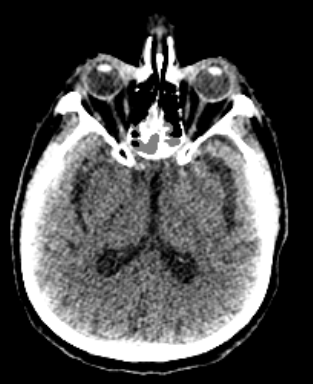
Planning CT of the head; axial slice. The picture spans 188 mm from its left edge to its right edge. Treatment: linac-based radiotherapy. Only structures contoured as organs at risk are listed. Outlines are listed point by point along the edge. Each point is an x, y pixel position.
Position of the left optic nerve: outline (200, 99) (205, 99) (207, 101) (207, 107) (204, 111) (202, 121) (193, 127) (190, 119) (193, 116) (196, 110) (196, 104). The left lens is at outline (207, 67) (222, 67) (226, 72) (222, 75) (213, 75) (207, 72). Position of the right lens: outline (101, 64) (110, 66) (112, 71) (110, 73) (98, 72) (98, 66). Position of the right optic nerve: outline (108, 99) (114, 99) (118, 103) (119, 110) (126, 122) (127, 133) (132, 138) (135, 147) (142, 153) (142, 156) (147, 159) (147, 165) (136, 165) (135, 161) (127, 153) (127, 151) (124, 148) (124, 145) (119, 140) (119, 137) (116, 133) (116, 124) (113, 121) (112, 114) (110, 110) (105, 106) (105, 102). The left eye is at outline (211, 58) (228, 66) (234, 75) (233, 91) (219, 103) (206, 103) (190, 87) (196, 67). Position of the right eye: outline (96, 58) (112, 58) (121, 66) (124, 87) (118, 96) (98, 99) (90, 96) (82, 85) (84, 69).